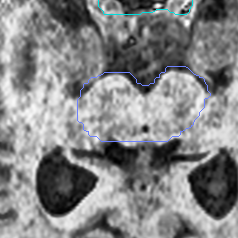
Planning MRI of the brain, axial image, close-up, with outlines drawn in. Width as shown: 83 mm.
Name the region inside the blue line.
The brainstem.
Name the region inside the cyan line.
The brain.